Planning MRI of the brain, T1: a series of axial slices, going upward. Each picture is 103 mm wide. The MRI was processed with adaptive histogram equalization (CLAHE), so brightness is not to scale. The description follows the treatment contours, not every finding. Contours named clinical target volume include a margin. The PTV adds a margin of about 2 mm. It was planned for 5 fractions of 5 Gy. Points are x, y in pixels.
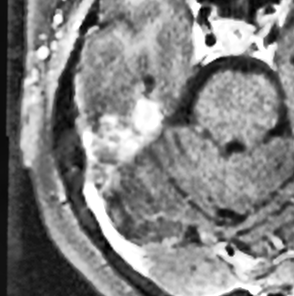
Axial: 28 mm across and 37 mm from front to back, (112, 141).
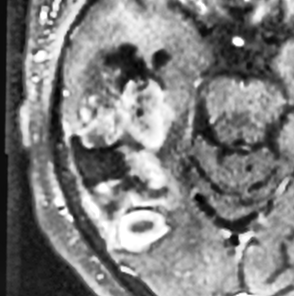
Axial: 37 mm across and 75 mm from front to back, (115, 137).
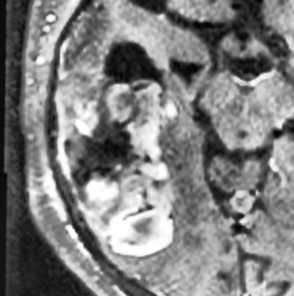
Axial: 43 mm across and 68 mm from front to back, (110, 131).
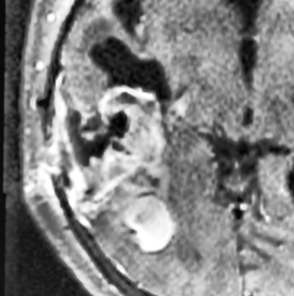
Axial: 42 mm across and 59 mm from front to back, (114, 150).
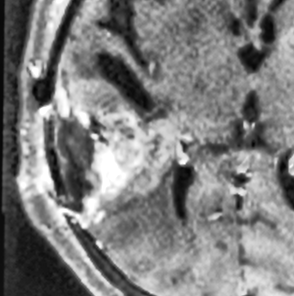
Axial: 46 mm across and 47 mm from front to back, (104, 154).
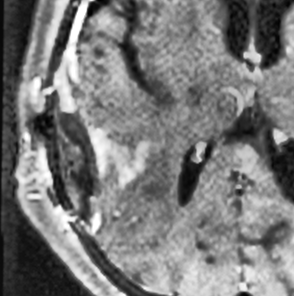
Axial: 39 mm across and 60 mm from front to back, (95, 162).
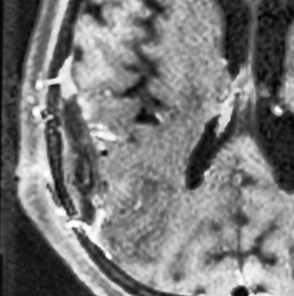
Axial: 21 mm across and 68 mm from front to back.
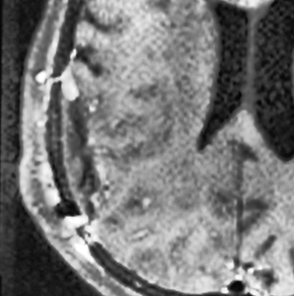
Axial: 19 mm across and 60 mm from front to back, (85, 179).
Target: a resection cavity in the right temporal region, 48 x 76 x 46 mm (transverse, anteroposterior, craniocaudal), 60.1 mL. It lies 6 mm from the brainstem.